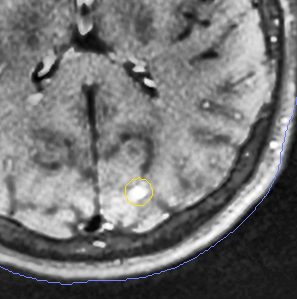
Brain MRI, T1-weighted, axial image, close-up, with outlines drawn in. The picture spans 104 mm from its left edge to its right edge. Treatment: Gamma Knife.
- Yellow: the prescription isodose surface of an earlier Gamma Knife session (20 Gy, 73% line).
- Blue: the external contour of the head.